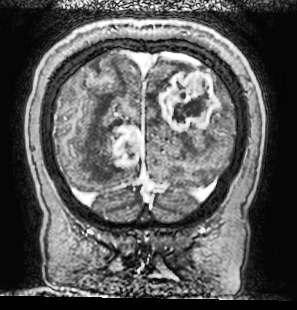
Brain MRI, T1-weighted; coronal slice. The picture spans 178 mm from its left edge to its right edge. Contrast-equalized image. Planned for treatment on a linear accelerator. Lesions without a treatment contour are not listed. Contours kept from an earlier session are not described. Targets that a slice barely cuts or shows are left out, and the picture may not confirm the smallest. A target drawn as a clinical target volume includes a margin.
- A metastasis in the right parieto-occipital region measures 27 x 23 mm.
- A metastasis in the left parietal lobe measures 40 x 36 mm.